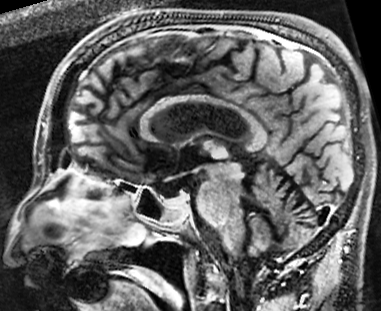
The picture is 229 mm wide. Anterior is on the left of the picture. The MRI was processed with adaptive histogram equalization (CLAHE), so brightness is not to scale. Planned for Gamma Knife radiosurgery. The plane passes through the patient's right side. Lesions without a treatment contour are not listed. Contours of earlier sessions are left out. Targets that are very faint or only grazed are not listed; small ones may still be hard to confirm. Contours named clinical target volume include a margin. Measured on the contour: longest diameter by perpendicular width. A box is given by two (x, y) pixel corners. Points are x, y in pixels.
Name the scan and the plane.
Planning MRI of the brain; sagittal slice.
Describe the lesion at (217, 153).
A tumor in or next to the ventricles measures 15 x 11 mm.